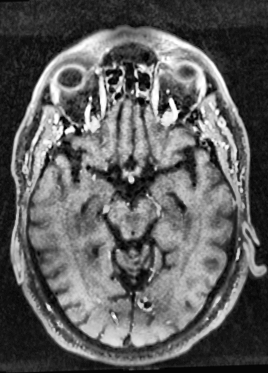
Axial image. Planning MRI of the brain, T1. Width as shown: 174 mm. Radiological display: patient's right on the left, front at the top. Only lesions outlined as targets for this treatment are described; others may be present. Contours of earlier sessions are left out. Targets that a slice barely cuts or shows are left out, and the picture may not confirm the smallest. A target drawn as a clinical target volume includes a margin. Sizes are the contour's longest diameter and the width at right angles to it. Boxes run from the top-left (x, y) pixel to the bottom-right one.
There is a metastasis on the left, 14 x 10 mm, at box (138, 297) to (155, 314). The left eye is at box (162, 52) to (200, 89). The right eye is at box (59, 59) to (97, 97). Brainstem: box (109, 198) to (155, 243).